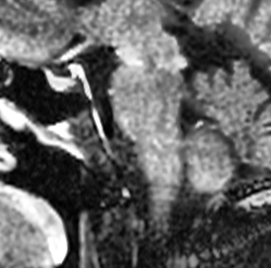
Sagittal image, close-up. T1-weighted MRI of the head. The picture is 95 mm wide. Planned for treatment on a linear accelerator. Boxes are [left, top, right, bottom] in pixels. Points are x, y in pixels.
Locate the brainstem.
box [107, 33, 189, 210]
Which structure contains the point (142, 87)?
The brainstem.
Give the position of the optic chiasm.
box [64, 47, 81, 59]